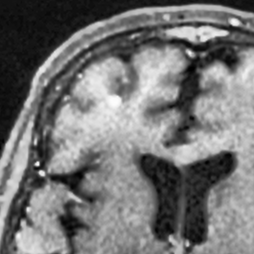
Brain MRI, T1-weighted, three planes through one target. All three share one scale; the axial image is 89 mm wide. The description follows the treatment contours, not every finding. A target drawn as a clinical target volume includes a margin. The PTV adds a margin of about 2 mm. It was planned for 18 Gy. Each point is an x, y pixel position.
Axial: 4 mm across and 4 mm from front to back, (114, 100).
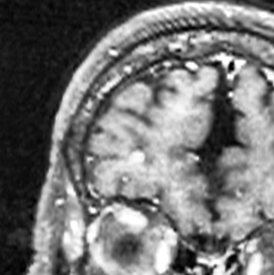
Coronal: 4 mm wide and 4 mm high, (137, 158).
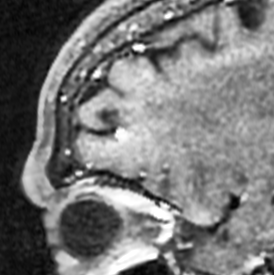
Sagittal: 4 mm from front to back and 4 mm high.
The metastasis in the right frontal lobe measures 4 mm from side to side, 4 mm from front to back and 4 mm in height, with a volume of 0.04 mL.